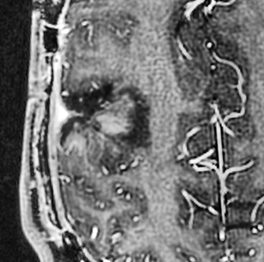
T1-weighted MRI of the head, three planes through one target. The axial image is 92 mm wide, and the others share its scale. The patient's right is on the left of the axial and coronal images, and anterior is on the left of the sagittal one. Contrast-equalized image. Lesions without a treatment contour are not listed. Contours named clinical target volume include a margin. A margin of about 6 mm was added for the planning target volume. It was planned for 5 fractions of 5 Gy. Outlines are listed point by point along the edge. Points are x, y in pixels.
Axial: 23 mm across and 20 mm from front to back, outline 107,102 130,104 132,128 119,149 100,161 67,157 67,131.
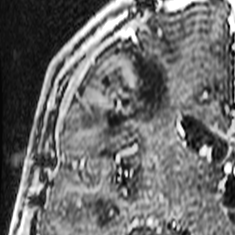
Coronal: 21 mm wide and 20 mm high.
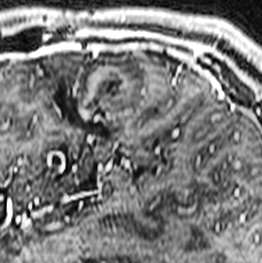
Sagittal: 19 mm from front to back and 20 mm high.
- Target: a tumor in the right frontoparietal region, 25 x 23 x 20 mm (transverse, anteroposterior, craniocaudal), 3.8 mL.